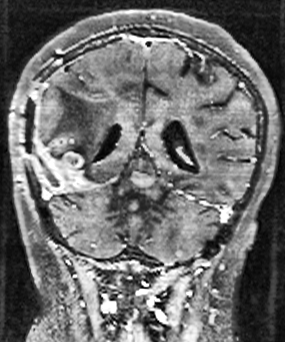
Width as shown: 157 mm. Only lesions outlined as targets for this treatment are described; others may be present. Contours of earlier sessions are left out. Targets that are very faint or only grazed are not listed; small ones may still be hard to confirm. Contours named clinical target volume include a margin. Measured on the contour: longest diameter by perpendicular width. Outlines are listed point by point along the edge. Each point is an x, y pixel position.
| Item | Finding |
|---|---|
| Study | Planning MRI of the brain, T1; coronal slice |
| Target 1 | metastasis in the cerebellar vermis, 13 x 9 mm, outline 133,170 147,172 150,176 154,176 153,183 148,187 139,187 132,180 |
| Target 2 | metastasis in the left cerebellar hemisphere, 6 x 5 mm, outline 178,247 181,249 183,249 184,254 181,258 178,258 175,254 175,251 |